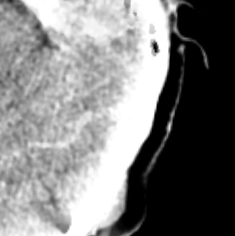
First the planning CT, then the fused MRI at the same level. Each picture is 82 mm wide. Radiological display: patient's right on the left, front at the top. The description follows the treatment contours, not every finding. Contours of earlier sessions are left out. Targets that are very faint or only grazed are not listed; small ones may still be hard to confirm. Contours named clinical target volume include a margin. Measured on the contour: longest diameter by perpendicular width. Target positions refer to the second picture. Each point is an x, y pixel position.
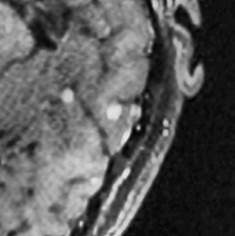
Findings: A metastasis on the left measures 5 mm; position: (68, 95). A metastasis in the left temporal lobe, 6 mm: (114, 111).